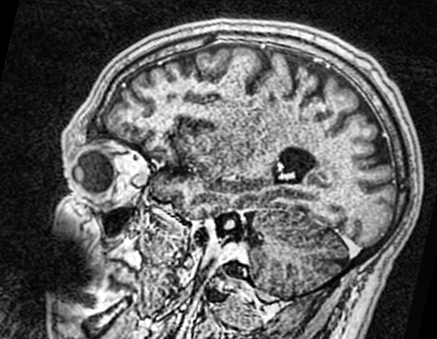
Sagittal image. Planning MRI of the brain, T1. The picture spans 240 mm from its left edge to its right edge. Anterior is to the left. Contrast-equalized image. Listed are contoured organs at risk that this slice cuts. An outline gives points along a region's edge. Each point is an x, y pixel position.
{"left lens": "outline 84,162 89,162 90,164 90,175 86,180 81,176 81,167", "left eye": "outline 93,148 110,151 121,162 120,187 101,199 80,192 73,177 80,155"}